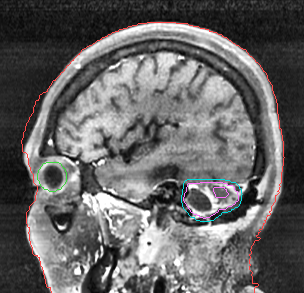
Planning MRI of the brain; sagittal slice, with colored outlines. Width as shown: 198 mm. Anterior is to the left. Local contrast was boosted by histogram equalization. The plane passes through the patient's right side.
- Magenta: the clinical target volume around a surgical cavity in the right cerebellar hemisphere.
- Cyan: the combined planning target volume of several targets.
- Red: the external contour of the head.
- Green: the right eye.